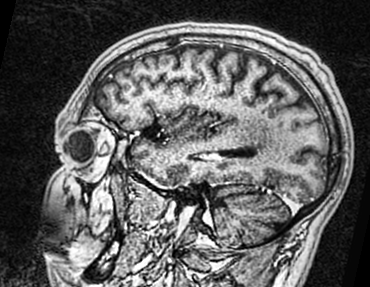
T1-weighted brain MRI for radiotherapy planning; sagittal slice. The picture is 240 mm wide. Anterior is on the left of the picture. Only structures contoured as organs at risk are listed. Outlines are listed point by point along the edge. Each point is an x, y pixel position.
The left eye is at outline 81,128 94,131 100,141 100,152 93,162 75,162 67,155 68,137. Left cochlea: outline 185,187 192,188 193,199 190,199 187,195.